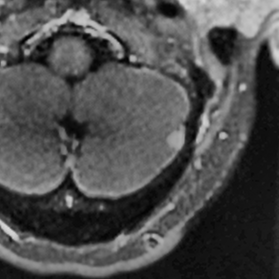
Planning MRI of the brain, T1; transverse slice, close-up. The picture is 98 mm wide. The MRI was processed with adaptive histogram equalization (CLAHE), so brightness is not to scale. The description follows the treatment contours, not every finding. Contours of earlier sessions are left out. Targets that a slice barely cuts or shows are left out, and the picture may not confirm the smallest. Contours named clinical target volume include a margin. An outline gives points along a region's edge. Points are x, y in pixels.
A metastasis in the left cerebellar hemisphere measures 7 mm; position: outline 179,130 184,134 183,146 181,149 171,148 167,136.